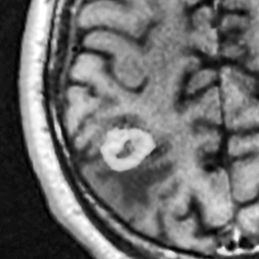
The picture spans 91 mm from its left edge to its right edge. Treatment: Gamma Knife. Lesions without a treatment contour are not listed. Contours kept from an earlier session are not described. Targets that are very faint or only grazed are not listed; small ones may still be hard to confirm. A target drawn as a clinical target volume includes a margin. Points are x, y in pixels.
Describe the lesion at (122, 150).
A metastasis in the right posterior parietal lobe measures 18 x 15 mm.
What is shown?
Head MRI for radiotherapy planning; axial slice, close-up.